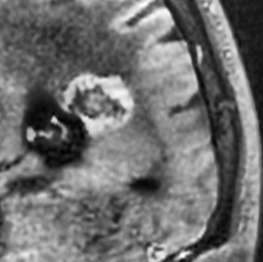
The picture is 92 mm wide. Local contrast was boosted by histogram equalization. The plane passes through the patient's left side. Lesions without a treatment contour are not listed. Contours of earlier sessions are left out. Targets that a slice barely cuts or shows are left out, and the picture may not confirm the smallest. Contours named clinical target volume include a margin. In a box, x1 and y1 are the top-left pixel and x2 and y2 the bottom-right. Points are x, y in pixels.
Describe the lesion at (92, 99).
A metastasis in the left periventricular region measures 26 x 18 mm.
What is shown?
Sagittal image, close-up. T1-weighted brain MRI for radiotherapy planning.